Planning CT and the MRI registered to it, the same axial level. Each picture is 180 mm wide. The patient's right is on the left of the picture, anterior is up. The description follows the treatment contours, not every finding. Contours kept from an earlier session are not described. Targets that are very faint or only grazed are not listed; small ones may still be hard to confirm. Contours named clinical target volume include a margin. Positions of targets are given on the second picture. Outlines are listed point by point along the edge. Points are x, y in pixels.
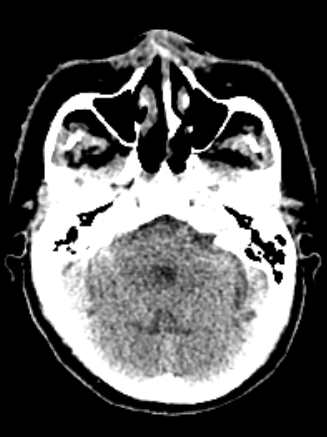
Position of the right cochlea: outline (99, 214) (106, 216) (106, 223) (102, 225) (96, 224) (96, 217).
The left cochlea is at outline (227, 216) (232, 216) (235, 220) (236, 226) (234, 228) (230, 228) (227, 225) (223, 224) (226, 220).
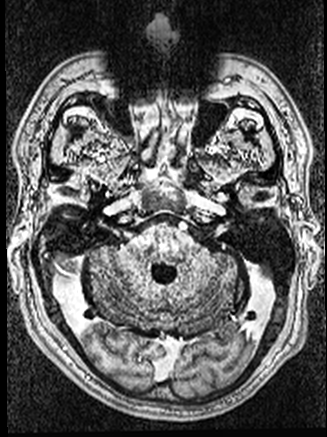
A lesion in the right internal auditory canal, 22 x 9 mm: outline (99, 220) (106, 221) (113, 226) (119, 226) (122, 229) (129, 229) (134, 238) (129, 243) (120, 243) (115, 238) (106, 236) (98, 229). There is a lesion in the left internal auditory canal, 13 x 7 mm, at outline (222, 226) (227, 226) (230, 228) (231, 234) (220, 240) (210, 241) (209, 235) (215, 229) (219, 229).